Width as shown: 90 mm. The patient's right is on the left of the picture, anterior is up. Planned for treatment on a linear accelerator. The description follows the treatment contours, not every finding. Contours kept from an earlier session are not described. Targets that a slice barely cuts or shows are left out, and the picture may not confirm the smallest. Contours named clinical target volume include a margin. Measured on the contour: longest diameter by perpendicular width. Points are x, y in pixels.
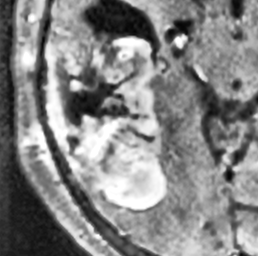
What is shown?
Planning MRI of the brain, T1; axial slice, close-up.
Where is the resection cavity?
A resection cavity in the right temporal region, 67 x 50 mm: (101, 95).